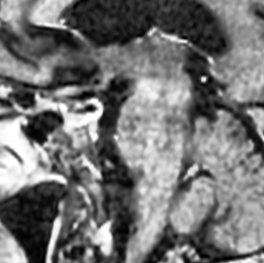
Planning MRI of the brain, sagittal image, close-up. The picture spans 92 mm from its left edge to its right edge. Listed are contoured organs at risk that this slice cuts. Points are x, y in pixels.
Position of the brainstem: (149, 125). Position of the optic chiasm: (67, 90).